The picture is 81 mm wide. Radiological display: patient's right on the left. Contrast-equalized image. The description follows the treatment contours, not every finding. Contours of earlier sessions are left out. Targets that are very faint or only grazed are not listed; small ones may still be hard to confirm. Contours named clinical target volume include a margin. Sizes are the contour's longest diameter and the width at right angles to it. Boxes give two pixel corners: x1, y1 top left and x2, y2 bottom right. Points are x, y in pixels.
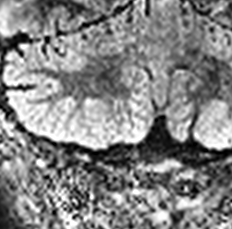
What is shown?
Coronal image, close-up. Planning MRI of the brain.
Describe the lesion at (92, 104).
A metastasis of 5 mm lies in the right cerebellar hemisphere.